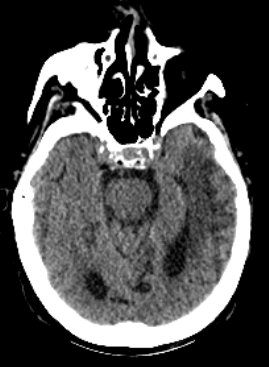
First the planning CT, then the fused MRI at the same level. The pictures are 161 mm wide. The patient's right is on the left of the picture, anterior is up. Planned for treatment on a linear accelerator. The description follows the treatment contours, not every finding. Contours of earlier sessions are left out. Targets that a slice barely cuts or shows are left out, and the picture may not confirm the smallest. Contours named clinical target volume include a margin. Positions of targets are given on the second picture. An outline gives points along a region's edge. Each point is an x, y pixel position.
Brainstem: outline (117, 178) (138, 178) (150, 183) (154, 202) (145, 209) (141, 220) (120, 220) (105, 204) (105, 191).
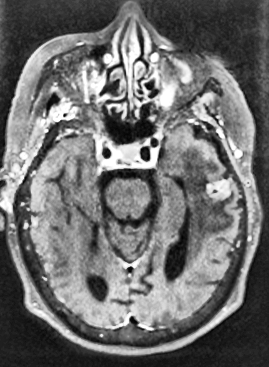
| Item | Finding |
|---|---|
| Target | metastasis in the left temporal lobe, 18 x 15 mm, outline (221, 178) (227, 178) (227, 180) (231, 182) (232, 196) (227, 196) (223, 200) (209, 198) (204, 192) (204, 185) (207, 183) (210, 184) (211, 182) |